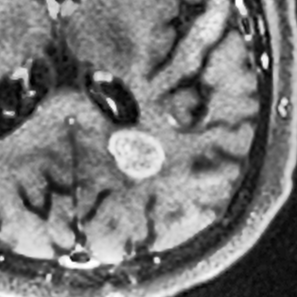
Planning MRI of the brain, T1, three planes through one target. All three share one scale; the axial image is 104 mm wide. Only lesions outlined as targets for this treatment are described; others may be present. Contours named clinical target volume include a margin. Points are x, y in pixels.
Axial: 20 mm across and 18 mm from front to back, (139, 155).
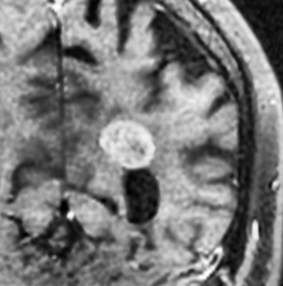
Coronal: 20 mm wide and 18 mm high, (126, 140).
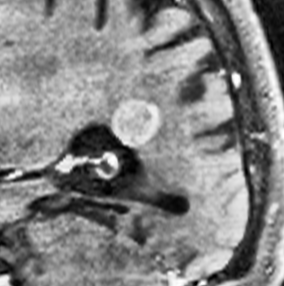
Sagittal: 17 mm from front to back and 17 mm high.
Target: a metastasis in the left parietal lobe, 20 x 18 x 18 mm (transverse, anteroposterior, craniocaudal), 2.8 mL.